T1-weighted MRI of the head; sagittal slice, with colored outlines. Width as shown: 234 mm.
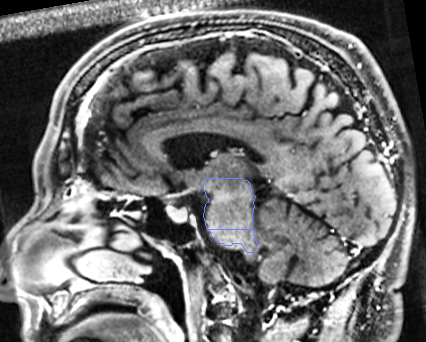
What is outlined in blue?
The brainstem.